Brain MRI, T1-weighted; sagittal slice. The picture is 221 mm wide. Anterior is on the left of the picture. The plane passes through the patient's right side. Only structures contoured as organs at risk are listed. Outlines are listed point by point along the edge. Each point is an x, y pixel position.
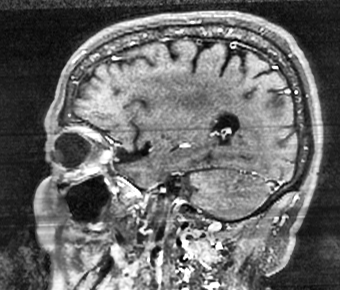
Right eye: outline 67,131 78,132 87,137 91,148 88,160 80,168 73,170 62,168 51,161 53,152 50,145 58,134.